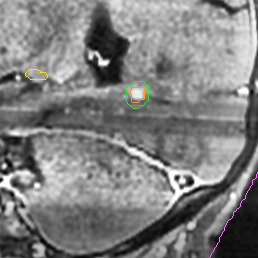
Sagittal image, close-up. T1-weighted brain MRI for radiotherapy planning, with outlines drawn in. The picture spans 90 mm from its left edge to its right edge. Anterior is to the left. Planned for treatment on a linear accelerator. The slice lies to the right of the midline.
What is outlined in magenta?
The external contour of the head.
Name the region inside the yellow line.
The brainstem.
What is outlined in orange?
The gross tumor volume (GTV) of a metastasis in the right temporal lobe.
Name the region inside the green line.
The planning target volume (PTV).